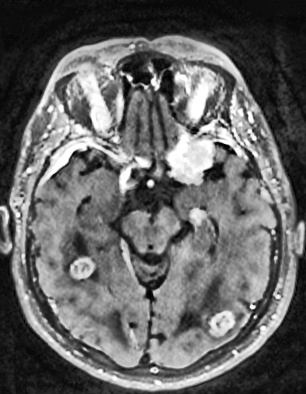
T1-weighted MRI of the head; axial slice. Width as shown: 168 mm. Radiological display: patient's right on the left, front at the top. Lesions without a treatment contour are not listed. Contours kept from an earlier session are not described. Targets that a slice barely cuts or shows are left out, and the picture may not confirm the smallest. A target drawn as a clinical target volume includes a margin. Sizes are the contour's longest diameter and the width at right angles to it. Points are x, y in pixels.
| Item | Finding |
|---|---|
| Target 1 | metastasis in the right temporal lobe, 14 x 12 mm, (83, 267) |
| Target 2 | metastasis on the left, 16 x 11 mm, (220, 324) |
| Brainstem | (148, 236) |
| Optic chiasm | (134, 162); (161, 172) |